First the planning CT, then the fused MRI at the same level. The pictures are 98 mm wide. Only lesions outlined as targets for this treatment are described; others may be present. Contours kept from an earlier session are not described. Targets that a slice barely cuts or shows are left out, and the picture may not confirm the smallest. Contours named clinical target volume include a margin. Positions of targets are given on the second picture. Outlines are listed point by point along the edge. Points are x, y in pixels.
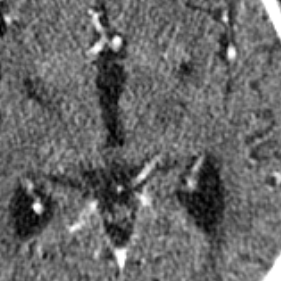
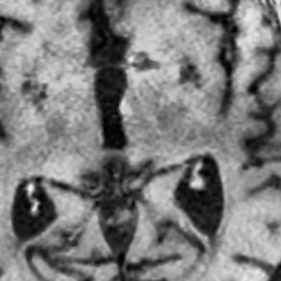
A tumor on the left measures 6 mm; position: outline 123,96 128,98 128,110 126,112 121,112 119,108 119,100.